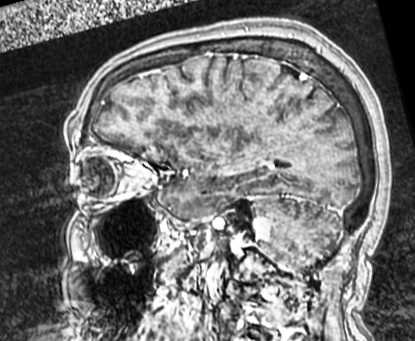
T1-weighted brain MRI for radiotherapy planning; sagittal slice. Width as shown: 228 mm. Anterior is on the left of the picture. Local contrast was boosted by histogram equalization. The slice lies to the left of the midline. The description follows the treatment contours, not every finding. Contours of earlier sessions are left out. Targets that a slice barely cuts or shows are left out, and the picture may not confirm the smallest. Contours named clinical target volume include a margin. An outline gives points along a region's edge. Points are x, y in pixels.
- There is a metastasis in the left cerebellar hemisphere, 14 x 12 mm, at outline 257,217 264,217 270,221 268,241 260,239 256,241 254,239 256,235 252,224.